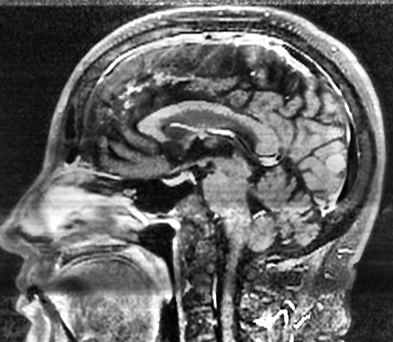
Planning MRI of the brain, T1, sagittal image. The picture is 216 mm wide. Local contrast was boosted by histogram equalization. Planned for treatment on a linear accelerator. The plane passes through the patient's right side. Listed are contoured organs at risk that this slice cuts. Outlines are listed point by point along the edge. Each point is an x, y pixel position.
Findings: Position of the optic chiasm: outline 175,168 180,168 180,170 175,174 172,178 167,176 169,172 172,172. The brainstem is at outline 212,165 245,165 251,174 246,180 245,201 251,221 237,263 227,261 230,247 222,221 200,195 203,179 214,171.